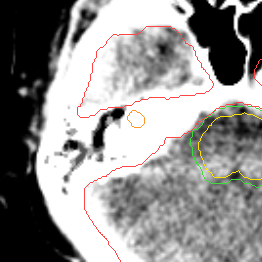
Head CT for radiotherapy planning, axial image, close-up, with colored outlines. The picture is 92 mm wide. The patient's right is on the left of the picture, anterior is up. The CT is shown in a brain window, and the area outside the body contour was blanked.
- Green: the planning risk volume of the brainstem, which adds a margin to it.
- Orange: the right cochlea.
- Red: the brain.
- Yellow: the brainstem.